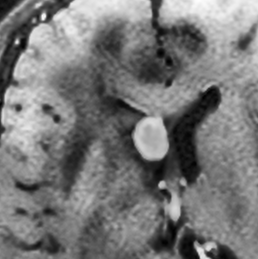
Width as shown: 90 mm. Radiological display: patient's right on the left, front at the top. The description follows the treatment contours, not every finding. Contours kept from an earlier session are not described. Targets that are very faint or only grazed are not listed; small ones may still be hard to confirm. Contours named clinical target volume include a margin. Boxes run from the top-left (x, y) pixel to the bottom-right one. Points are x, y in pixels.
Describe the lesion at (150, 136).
A metastasis in or next to the ventricles measures 16 x 12 mm.
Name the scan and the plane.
Transverse image, close-up. T1-weighted brain MRI for radiotherapy planning.